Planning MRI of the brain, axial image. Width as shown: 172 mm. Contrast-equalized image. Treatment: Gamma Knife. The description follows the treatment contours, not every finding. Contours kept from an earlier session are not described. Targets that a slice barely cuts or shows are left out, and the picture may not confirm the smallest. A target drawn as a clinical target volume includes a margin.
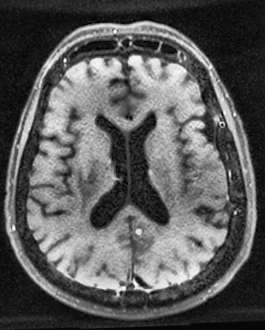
In the left parietal lobe, a metastasis of 5 mm.